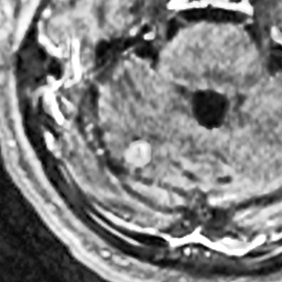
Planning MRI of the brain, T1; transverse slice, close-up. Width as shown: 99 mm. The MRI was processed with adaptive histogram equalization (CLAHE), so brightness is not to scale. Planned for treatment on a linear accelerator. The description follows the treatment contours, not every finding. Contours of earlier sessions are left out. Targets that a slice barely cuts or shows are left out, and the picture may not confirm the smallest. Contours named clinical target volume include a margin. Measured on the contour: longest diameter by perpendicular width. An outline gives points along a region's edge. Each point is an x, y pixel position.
- There is a metastasis in the right cerebellar hemisphere, 11 x 10 mm.
- Position of the brainstem: outline 187,18 248,26 264,58 260,79 232,96 209,87 185,92 167,81 154,48.